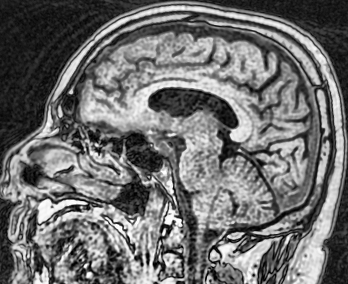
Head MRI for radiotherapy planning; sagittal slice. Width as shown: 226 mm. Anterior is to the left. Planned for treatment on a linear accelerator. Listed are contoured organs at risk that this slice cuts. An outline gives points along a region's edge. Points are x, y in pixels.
- Brainstem: outline (204, 140) (221, 142) (222, 157) (212, 180) (215, 197) (210, 220) (201, 232) (194, 221) (193, 201) (179, 178) (178, 163) (185, 141).